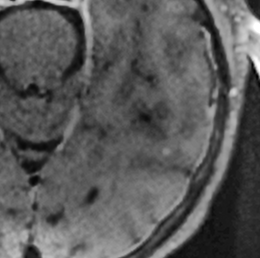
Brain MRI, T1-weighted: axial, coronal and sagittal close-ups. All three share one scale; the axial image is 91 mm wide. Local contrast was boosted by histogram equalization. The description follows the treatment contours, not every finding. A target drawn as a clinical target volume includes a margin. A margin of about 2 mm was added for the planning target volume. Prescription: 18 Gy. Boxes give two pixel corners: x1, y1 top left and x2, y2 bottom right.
Axial: 3 mm across and 3 mm from front to back, box x1=161 y1=147 x2=170 y2=156.
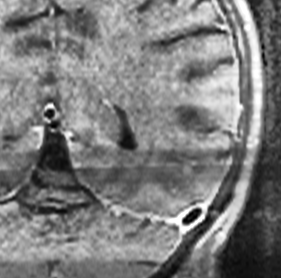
Coronal: 3 mm wide and 3 mm high, box x1=182 y1=168 x2=191 y2=177.
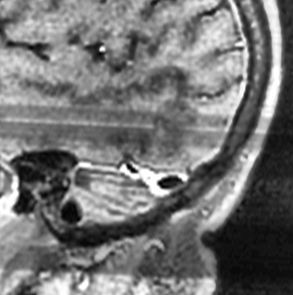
Sagittal: 3 mm from front to back and 3 mm high.
- The metastasis in the left temporal lobe measures 3 mm from side to side, 3 mm from front to back and 3 mm in height, with a volume of 0.019 mL.